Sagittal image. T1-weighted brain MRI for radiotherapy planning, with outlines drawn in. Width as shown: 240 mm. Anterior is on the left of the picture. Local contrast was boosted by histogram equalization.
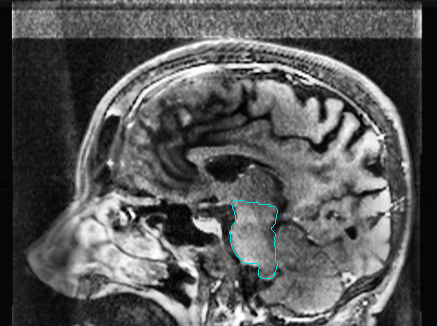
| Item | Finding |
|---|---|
| Cyan | the brainstem |